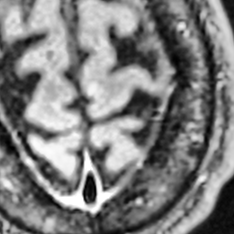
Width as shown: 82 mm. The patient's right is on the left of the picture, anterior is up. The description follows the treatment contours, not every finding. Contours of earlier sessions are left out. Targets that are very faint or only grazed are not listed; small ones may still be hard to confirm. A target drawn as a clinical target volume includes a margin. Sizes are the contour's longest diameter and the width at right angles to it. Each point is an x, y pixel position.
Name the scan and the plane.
Axial image, close-up. Planning MRI of the brain, T1.
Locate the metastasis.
There is a metastasis in the left frontoparietal region, 9 x 7 mm, at (92, 90).